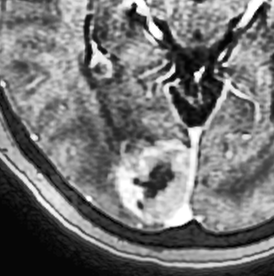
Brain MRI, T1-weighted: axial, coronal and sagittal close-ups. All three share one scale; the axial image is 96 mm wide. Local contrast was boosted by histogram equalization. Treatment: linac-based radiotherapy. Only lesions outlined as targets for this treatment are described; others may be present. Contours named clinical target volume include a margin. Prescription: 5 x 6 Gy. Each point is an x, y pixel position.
Axial: 29 mm across and 29 mm from front to back, (155, 185).
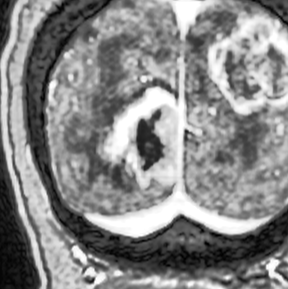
Coronal: 29 mm wide and 36 mm high, (146, 139).
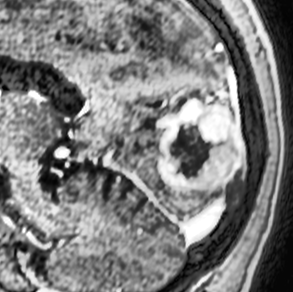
Sagittal: 31 mm from front to back and 36 mm high, (201, 149).
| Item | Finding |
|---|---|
| Target | metastasis in the right parieto-occipital region, 29 x 31 x 37 mm, 14.4 mL |